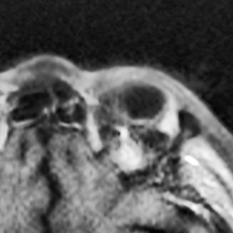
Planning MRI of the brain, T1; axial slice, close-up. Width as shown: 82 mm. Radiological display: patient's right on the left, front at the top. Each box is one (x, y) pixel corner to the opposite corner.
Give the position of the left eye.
box (109, 74) to (167, 132)